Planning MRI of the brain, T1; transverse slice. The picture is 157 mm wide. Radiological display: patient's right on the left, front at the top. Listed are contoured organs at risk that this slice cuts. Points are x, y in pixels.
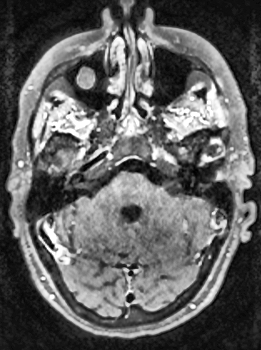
{"right cochlea": "(76, 180)", "brainstem": "(136, 188)", "left cochlea": "(188, 174)"}